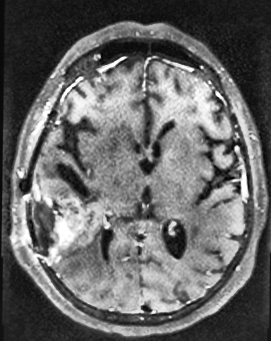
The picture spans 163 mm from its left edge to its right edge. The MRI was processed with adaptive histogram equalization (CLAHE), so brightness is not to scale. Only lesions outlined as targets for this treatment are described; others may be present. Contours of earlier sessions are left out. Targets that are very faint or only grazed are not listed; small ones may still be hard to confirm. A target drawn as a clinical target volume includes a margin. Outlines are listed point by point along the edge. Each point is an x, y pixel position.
T1-weighted MRI of the head, axial image. A surgical cavity in the right temporal region measures 51 mm; position: outline 34,185 48,192 67,192 82,205 90,200 105,201 105,226 96,232 92,245 72,246 54,265 45,261 32,216.